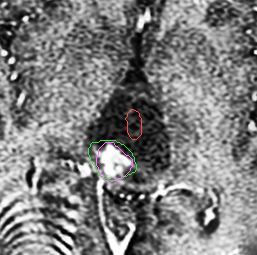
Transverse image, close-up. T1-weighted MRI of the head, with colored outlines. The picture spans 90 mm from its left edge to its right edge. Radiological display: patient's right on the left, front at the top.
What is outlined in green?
The solid part of the tumor, outlined for re-treatment.
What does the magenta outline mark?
The gross tumor volume (GTV) of a tumor on the right.
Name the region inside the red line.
The contour of a tumor in or next to the ventricles, which the earlier plan also has.